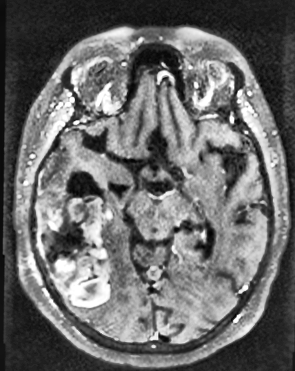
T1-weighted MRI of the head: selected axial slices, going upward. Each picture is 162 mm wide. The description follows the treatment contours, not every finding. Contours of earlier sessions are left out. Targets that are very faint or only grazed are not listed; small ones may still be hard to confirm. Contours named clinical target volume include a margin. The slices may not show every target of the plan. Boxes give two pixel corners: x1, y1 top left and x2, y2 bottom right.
A surgical cavity in the right temporal region measures 71 x 45 mm.
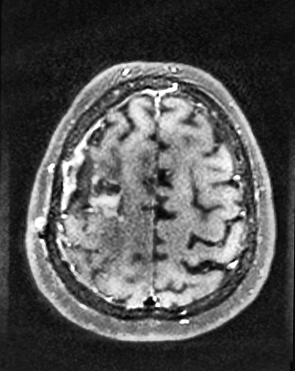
A surgical cavity in the right frontal region, 46 x 35 mm: box x1=64 y1=142 x2=125 y2=217.
{"targets": "2, 74.5 mL in all", "largest": "resection cavity in the right temporal region, 60.1 mL"}